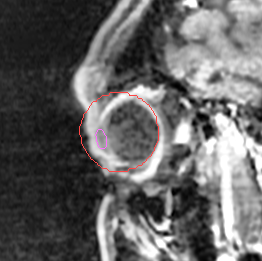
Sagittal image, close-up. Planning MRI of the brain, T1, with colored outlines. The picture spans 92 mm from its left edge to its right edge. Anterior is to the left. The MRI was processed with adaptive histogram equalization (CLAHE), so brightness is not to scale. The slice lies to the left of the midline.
- Red: the left eye.
- Magenta: the left lens.